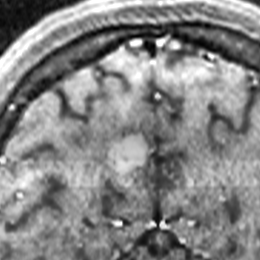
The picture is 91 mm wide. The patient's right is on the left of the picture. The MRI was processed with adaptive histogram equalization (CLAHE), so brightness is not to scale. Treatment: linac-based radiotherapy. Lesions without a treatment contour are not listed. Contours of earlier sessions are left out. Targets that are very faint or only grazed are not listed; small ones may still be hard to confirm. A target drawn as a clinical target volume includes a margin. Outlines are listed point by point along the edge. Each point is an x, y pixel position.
- Coronal image, close-up. Planning MRI of the brain.
- A metastasis on the right, 16 x 12 mm: outline 129,136 142,136 144,143 152,148 152,156 143,165 119,173 116,166 107,161 109,142 118,139 121,142.